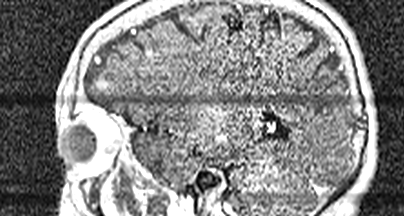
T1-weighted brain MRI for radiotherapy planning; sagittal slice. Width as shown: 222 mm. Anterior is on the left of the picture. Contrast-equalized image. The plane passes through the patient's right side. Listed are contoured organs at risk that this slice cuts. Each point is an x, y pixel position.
Right eye: (78, 143).